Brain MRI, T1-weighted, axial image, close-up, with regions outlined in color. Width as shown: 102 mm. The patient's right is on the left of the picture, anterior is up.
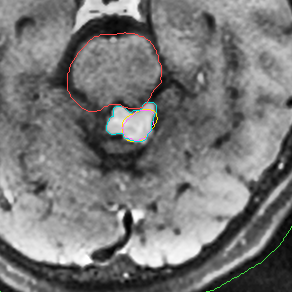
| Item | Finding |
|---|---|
| Yellow | the prescription isodose surface of an earlier Gamma Knife session (17 Gy, 50% line) |
| Magenta | the contour of a metastasis in the left cerebellar hemisphere, treated in an earlier session |
| Cyan | the gross tumor volume (GTV) of a metastasis in the left cerebellar hemisphere |
| Red | the brainstem |
| Green | the external contour of the head |